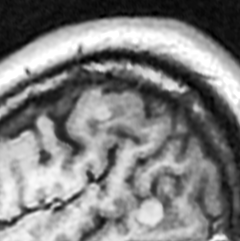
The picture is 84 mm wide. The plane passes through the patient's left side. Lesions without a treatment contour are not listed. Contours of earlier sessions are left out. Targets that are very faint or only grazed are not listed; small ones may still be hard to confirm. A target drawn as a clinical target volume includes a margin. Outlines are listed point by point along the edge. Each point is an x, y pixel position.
Planning MRI of the brain; sagittal slice, close-up. There is a metastasis in the left supramarginal gyrus, 8 x 6 mm, at outline (97, 104) (104, 104) (112, 113) (109, 120) (99, 122) (94, 117) (91, 107). A metastasis in the left posterior temporal lobe, 10 x 8 mm: outline (146, 201) (157, 201) (162, 207) (162, 218) (153, 225) (139, 222) (135, 214).